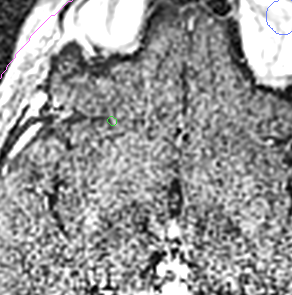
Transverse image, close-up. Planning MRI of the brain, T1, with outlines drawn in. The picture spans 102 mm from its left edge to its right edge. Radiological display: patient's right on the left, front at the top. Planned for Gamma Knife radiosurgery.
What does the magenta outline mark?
The external contour of the head.
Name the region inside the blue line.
The left eye.
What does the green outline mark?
The gross tumor volume (GTV) of a metastasis on the right.